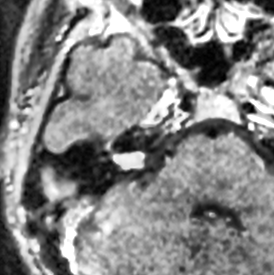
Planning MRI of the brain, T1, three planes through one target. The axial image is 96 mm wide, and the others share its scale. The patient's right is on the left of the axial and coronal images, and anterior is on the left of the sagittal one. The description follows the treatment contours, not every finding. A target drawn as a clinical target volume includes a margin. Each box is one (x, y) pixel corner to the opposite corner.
Axial: 12 mm across and 7 mm from front to back, box (113, 153) to (146, 174).
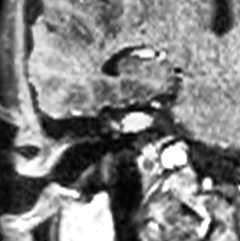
Coronal: 11 mm wide and 8 mm high.
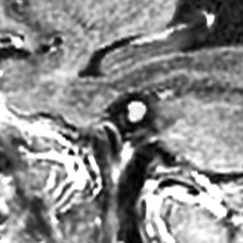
Sagittal: 7 mm from front to back and 8 mm high, box (129, 100) to (150, 122).
Target: a tumor in the region of the right internal auditory canal and cerebellopontine angle, 12 x 7 x 8 mm (transverse, anteroposterior, craniocaudal), 0.27 mL. The target touches the contour of the right cochlea.